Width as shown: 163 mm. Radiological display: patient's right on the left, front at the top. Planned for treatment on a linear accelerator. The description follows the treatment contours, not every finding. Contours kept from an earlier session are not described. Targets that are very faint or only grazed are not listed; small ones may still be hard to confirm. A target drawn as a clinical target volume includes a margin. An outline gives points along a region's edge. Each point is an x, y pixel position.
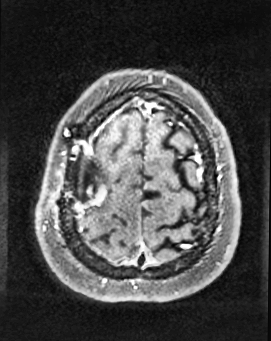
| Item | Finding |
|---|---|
| Study | Planning MRI of the brain, T1, axial image |
| Target | resection cavity in the right frontal region, 41 x 20 mm, outline 86,141 90,141 97,149 97,155 102,166 102,175 105,177 105,183 109,193 101,204 91,206 89,209 77,209 75,194 80,180 81,161 85,152 |